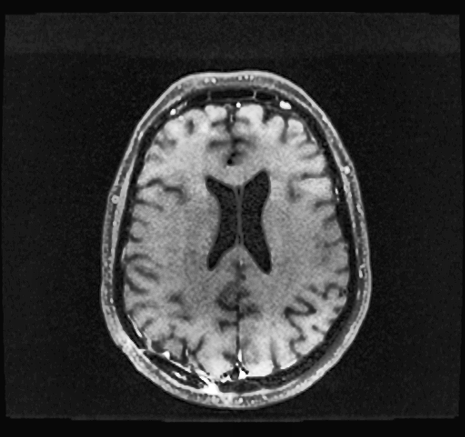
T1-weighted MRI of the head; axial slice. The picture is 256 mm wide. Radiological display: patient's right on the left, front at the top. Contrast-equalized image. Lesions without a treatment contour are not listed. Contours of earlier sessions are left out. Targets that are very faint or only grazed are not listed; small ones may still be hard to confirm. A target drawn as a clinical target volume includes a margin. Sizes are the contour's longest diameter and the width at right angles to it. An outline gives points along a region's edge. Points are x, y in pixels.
- A metastasis in the right frontal lobe measures 3 mm; position: outline 179,116 183,116 184,119 180,120.